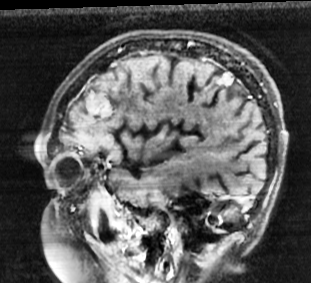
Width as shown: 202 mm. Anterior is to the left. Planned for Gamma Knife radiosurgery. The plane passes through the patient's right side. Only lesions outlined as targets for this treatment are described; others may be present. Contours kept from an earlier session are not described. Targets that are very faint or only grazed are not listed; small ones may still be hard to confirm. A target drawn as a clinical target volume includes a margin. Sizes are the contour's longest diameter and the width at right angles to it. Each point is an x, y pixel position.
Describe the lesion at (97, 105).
A metastasis of 21 x 17 mm lies in the right frontal lobe.
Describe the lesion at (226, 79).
There is a metastasis in the right postcentral gyrus, 12 x 10 mm.
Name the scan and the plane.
Sagittal image. T1-weighted MRI of the head.